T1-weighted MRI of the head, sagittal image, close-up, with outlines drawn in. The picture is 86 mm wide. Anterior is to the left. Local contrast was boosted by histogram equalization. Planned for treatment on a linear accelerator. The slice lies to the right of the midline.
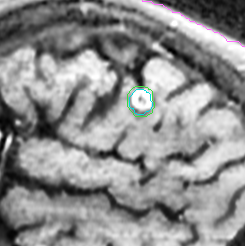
- Cyan: the gross tumor volume (GTV) of a metastasis in the right parietal lobe.
- Green: the planning target volume (PTV).
- Magenta: the external contour of the head.